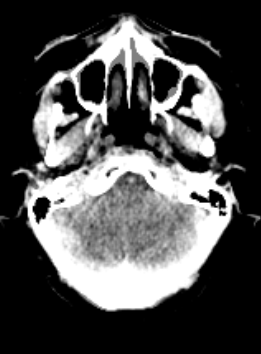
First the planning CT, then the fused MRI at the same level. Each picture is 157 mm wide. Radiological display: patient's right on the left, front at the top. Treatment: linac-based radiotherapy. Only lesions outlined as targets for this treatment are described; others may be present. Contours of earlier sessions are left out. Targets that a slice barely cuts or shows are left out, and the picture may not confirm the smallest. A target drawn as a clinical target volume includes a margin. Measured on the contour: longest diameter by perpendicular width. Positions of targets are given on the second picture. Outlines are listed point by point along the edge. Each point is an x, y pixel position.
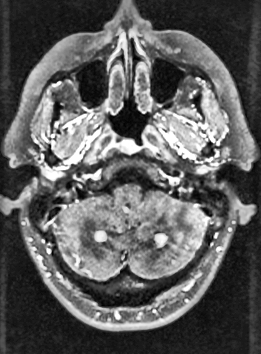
Findings: A metastasis in the right cerebellar hemisphere, 9 mm: outline 99,229 107,231 109,237 107,242 97,242 95,240 95,233. A metastasis in the left cerebellar hemisphere, 10 mm: outline 157,232 164,232 170,238 170,242 160,249 155,241 155,234.